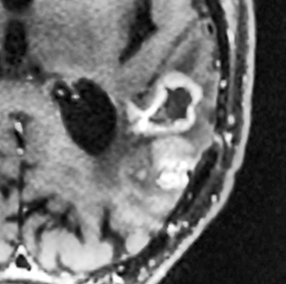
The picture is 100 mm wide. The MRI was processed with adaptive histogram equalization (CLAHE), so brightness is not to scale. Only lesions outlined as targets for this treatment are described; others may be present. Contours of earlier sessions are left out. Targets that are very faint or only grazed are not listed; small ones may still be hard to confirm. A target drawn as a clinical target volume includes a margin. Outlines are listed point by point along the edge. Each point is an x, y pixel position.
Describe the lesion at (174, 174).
A metastasis of 16 x 13 mm lies in the left parietal lobe.
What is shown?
Axial image, close-up. Planning MRI of the brain, T1.